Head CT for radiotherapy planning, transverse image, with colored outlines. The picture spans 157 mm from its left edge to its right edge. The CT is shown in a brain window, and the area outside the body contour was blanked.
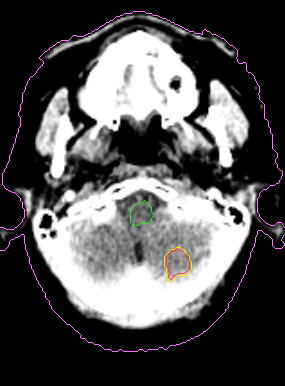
{"red": "the gross tumor volume (GTV) of a metastasis in the left cerebellar hemisphere", "yellow": "the planning target volume (PTV)", "magenta": "the external contour of the head", "green": "the brainstem"}